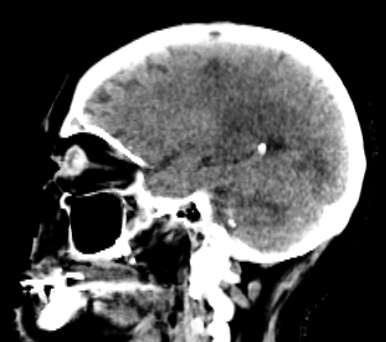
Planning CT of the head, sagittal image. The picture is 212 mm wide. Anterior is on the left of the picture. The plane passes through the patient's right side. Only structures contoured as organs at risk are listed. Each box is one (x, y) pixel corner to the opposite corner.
Position of the right eye: box (62, 149) to (88, 174). Position of the right optic nerve: box (87, 161) to (114, 171).